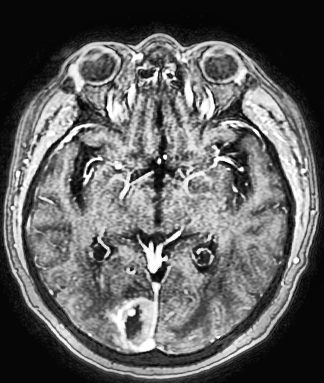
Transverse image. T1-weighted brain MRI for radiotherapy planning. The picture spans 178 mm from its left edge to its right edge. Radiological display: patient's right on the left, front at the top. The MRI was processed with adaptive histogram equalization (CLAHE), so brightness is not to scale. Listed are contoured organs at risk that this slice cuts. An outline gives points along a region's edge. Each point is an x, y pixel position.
Position of the right eye: outline 95,46 112,47 122,57 122,74 113,86 92,87 78,72 84,52. Position of the left eye: outline 214,45 230,49 240,61 240,73 227,87 208,87 195,72 199,55. Brainstem: outline 135,189 145,189 159,199 174,189 191,191 198,198 198,208 185,227 170,235 145,235 128,227 119,212 120,194.